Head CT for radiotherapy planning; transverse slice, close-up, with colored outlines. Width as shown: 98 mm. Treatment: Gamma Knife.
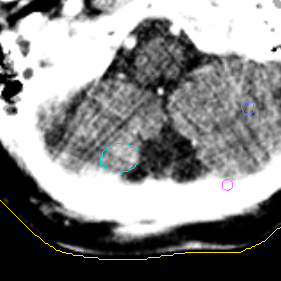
- Cyan: the gross tumor volume (GTV) of a metastasis in the right cerebellar hemisphere.
- Blue: the gross tumor volume (GTV) of a metastasis in the left cerebellar hemisphere.
- Magenta: the prescription isodose surface of an earlier Gamma Knife session (20 Gy, 80% line).
- Yellow: the external contour of the head.